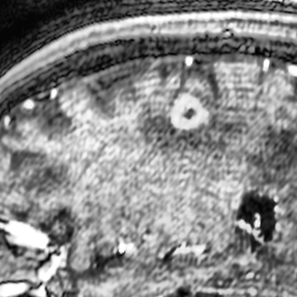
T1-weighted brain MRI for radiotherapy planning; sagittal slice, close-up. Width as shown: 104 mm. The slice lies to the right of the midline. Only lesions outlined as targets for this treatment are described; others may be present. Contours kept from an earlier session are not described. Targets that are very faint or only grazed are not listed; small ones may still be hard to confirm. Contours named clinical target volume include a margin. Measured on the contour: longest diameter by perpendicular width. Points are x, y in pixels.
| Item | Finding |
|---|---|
| Target | metastasis in the right frontal lobe, 13 mm, (187, 113) |